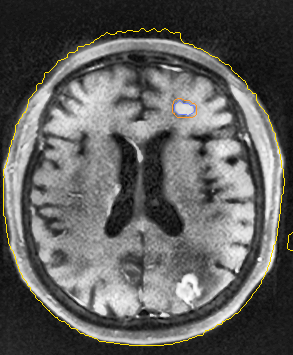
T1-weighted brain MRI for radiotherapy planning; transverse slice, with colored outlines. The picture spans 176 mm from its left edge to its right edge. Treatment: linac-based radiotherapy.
- Blue: the gross tumor volume (GTV) of a metastasis in the left frontal lobe.
- Orange: the planning target volume (PTV).
- Yellow: the external contour of the head.